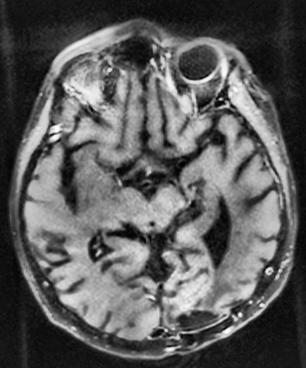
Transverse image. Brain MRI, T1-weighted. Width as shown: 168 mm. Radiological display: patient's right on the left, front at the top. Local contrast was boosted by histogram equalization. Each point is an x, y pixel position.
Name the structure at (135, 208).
The brainstem.
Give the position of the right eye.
(88, 78)
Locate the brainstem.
(135, 208)